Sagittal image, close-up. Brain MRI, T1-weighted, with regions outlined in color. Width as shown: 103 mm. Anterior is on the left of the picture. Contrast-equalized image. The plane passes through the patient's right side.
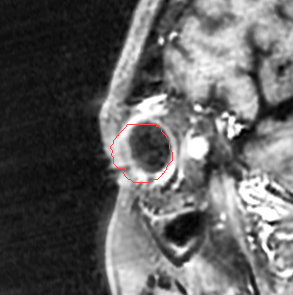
- Red: the right eye.